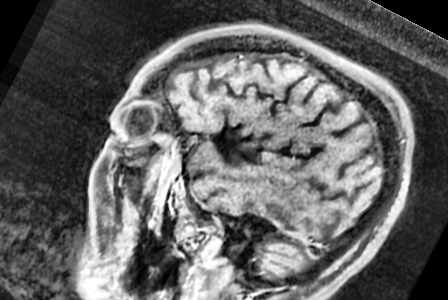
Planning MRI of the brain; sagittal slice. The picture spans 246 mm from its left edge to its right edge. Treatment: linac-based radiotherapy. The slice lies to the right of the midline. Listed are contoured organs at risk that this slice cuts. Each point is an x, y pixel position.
- Position of the right eye: (136, 122).